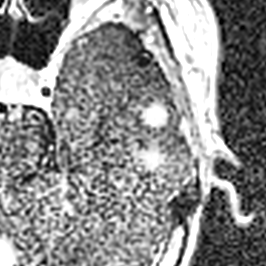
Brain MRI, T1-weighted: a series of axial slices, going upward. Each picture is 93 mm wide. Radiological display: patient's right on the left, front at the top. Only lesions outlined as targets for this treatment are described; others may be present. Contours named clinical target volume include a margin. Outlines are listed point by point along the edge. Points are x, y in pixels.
Axial: 11 mm across and 9 mm from front to back, outline (142, 147) (156, 147) (165, 151) (168, 161) (159, 173) (148, 174) (139, 167) (136, 151).
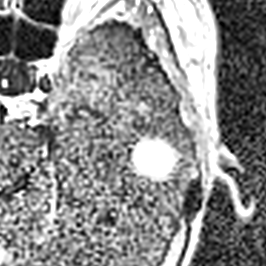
Axial: 19 mm across and 17 mm from front to back, outline (143, 135) (184, 151) (167, 186) (127, 174) (127, 145).
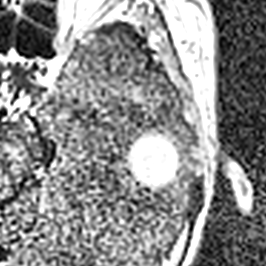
Axial: 19 mm across and 20 mm from front to back.
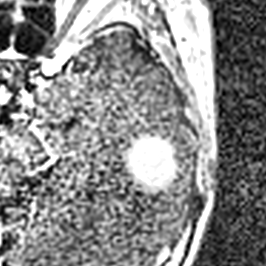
Axial: 20 mm across and 22 mm from front to back, outline (143, 133) (173, 139) (179, 154) (179, 179) (159, 196) (135, 191) (122, 167) (122, 148).
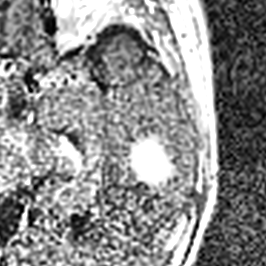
Axial: 17 mm across and 19 mm from front to back, outline (153, 133) (162, 137) (177, 176) (161, 188) (143, 188) (127, 168) (127, 148) (137, 136).
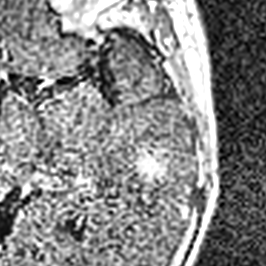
Axial: 11 mm across and 13 mm from front to back, outline (145, 148) (159, 151) (168, 163) (165, 178) (154, 185) (136, 172) (136, 154).
Findings: Target: a metastasis on the left, 21 x 23 x 16 mm (transverse, anteroposterior, craniocaudal), 4.0 mL.